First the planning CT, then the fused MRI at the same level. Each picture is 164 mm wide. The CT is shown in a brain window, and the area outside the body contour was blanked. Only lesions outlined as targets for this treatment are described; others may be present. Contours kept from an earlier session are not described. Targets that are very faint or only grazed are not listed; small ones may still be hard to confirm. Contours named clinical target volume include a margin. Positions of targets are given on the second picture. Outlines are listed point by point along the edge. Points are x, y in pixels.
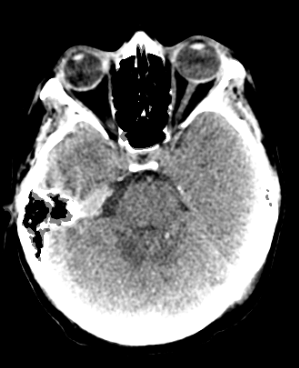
Position of the right lens: outline 86,50 90,51 92,56 87,59 78,59 76,57 78,53.
Right eye: outline 80,42 96,44 110,64 103,83 88,92 69,86 58,70 65,51.
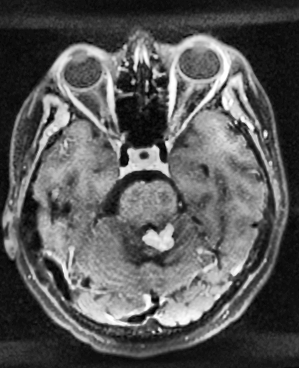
There is a metastasis in the left cerebellar hemisphere, 18 x 15 mm, at outline 168,225 172,225 174,230 174,245 169,249 159,250 143,241 143,236 147,234 148,229 152,228 157,231 164,229. There is a metastasis on the left, 4 mm, at outline 198,248 203,248 204,249 202,254 197,253 198,251.